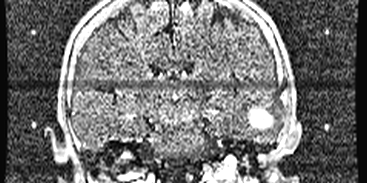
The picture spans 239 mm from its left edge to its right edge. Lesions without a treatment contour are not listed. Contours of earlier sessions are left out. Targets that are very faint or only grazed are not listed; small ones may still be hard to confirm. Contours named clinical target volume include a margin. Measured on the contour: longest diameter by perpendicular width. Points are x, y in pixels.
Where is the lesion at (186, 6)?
There is a metastasis, 8 x 6 mm.
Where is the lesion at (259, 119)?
On the left, a metastasis of 22 x 17 mm.
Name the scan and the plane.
Planning MRI of the brain, T1, coronal image.
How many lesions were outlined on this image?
Two.